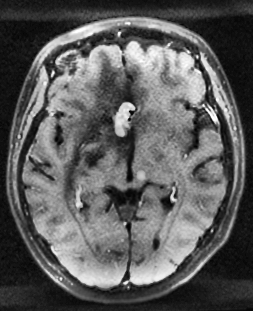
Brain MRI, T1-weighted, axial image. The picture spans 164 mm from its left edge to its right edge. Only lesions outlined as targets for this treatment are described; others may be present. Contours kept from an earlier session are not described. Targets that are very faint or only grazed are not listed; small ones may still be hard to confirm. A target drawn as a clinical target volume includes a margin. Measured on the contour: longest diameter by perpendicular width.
- A metastasis in or next to the ventricles measures 23 x 12 mm.
- On the left, a metastasis of 6 mm.